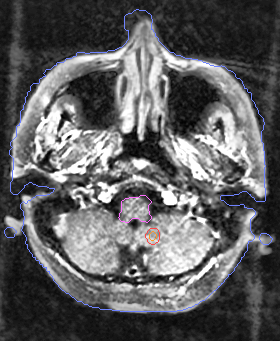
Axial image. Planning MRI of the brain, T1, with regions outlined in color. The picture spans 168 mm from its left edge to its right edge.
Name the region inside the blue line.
The external contour of the head.
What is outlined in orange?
The gross tumor volume (GTV) of a metastasis in the cerebellum.
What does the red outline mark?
The planning target volume (PTV).
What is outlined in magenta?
The brainstem.